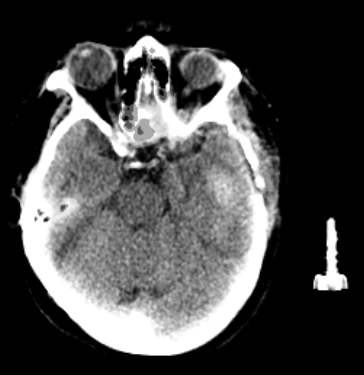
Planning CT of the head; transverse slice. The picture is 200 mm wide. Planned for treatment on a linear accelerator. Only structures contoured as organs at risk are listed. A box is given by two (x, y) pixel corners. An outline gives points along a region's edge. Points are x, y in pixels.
- Position of the right lens: box (84, 46)-(98, 54).
- Position of the brainstem: box (117, 181)-(164, 225).
- Position of the right eye: box (68, 39)-(116, 86).
- The right optic nerve is at outline (101, 93) (106, 94) (107, 96) (106, 100) (109, 103) (109, 109) (113, 115) (113, 119) (118, 123) (119, 128) (126, 136) (136, 145) (135, 147) (126, 149) (126, 146) (122, 144) (120, 140) (116, 127) (104, 116) (103, 103) (100, 98).
- Position of the left eye: box (181, 48)-(216, 84).
- Optic chiasm: box (128, 148)-(160, 157).